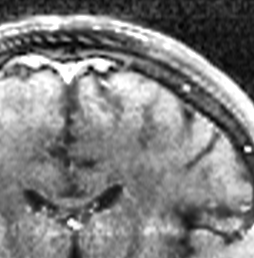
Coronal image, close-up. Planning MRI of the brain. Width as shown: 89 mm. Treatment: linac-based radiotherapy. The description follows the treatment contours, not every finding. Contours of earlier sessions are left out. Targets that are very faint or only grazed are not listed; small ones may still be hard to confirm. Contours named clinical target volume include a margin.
{"target": "metastasis in the left frontal lobe, 4 mm"}